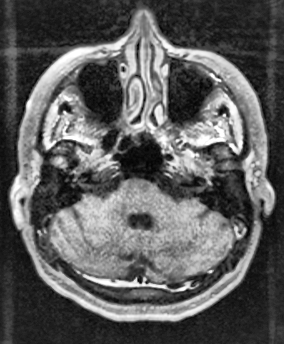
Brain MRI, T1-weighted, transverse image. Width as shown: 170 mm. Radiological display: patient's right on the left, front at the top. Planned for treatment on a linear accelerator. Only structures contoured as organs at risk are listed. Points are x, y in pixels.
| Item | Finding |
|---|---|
| Brainstem | (134, 195) |